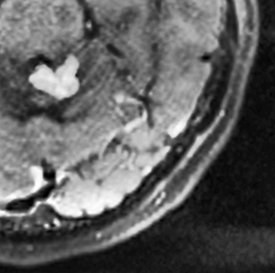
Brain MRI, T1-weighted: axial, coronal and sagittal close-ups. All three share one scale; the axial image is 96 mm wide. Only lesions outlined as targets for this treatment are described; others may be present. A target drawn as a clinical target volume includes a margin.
Axial: 3 mm across and 3 mm from front to back.
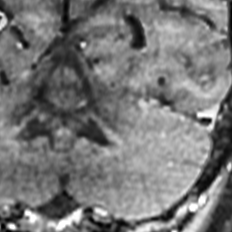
Coronal: 3 mm wide and 3 mm high.
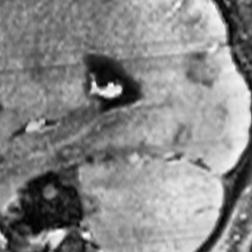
Sagittal: 3 mm from front to back and 3 mm high.
Findings: The metastasis on the left measures 4 mm from side to side, 3 mm from front to back and 3 mm in height, with a volume of 0.015 mL.